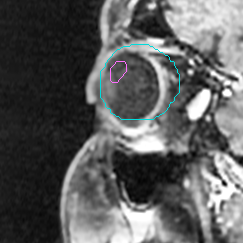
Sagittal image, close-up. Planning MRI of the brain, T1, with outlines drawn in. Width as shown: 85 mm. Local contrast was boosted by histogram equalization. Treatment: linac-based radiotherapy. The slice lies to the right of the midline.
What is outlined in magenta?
The right lens.
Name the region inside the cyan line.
The right eye.